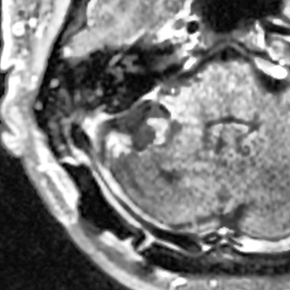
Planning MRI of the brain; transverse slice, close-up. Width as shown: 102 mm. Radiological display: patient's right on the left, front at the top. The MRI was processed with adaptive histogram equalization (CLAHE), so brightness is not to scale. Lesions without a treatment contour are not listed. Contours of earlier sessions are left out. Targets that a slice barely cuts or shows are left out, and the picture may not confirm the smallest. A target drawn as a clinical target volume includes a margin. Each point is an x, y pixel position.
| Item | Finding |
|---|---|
| Target | clinical target volume around a surgical cavity in the right cerebellar hemisphere, 40 x 32 mm, (142, 125) |
| Right cochlea | (129, 60) |
| Brainstem | (224, 87) |